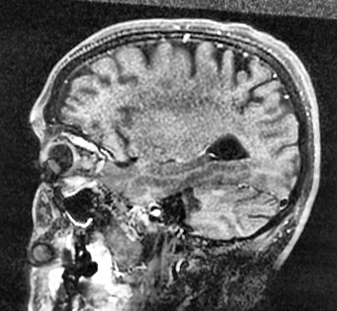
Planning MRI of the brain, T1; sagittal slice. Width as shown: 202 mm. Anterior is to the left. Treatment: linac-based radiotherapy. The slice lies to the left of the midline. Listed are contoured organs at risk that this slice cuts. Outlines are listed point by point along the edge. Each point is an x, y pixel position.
Findings: Position of the left eye: outline 57,138 69,139 78,148 78,164 70,173 53,173 42,161 45,147. The left optic nerve is at outline 91,159 93,161 92,163 92,164 91,164 89,166 85,166 83,163 85,161 88,161.